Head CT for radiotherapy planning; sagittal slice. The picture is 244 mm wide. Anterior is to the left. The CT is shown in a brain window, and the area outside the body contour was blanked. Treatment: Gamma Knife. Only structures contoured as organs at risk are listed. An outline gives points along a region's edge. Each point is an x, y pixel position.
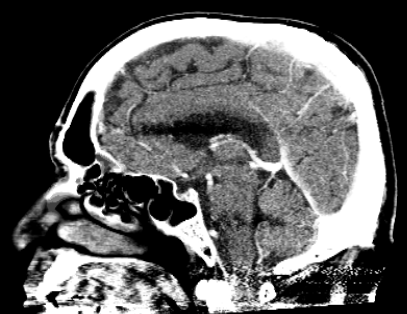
Findings: The optic chiasm is at outline 191,177 197,177 197,179 192,181 187,185 183,185 180,186 182,184 184,181 189,179.